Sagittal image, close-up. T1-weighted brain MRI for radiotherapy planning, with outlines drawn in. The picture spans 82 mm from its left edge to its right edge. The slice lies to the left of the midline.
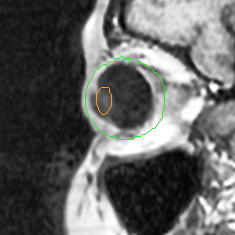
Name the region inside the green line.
The left eye.
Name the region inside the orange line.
The left lens.